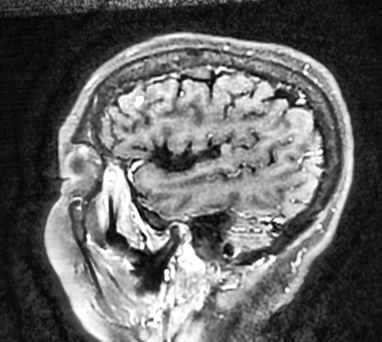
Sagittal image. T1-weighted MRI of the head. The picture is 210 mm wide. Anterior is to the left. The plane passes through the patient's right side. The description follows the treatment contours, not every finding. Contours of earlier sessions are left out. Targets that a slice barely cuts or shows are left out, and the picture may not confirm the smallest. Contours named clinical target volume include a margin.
A metastasis of 4 mm lies in the right frontal lobe.